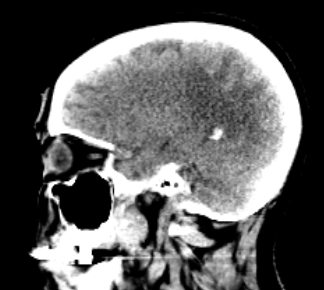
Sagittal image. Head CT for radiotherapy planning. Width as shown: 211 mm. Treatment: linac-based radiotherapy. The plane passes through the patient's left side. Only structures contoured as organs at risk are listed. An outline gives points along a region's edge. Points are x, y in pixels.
- Left eye: outline 51,146 62,147 70,156 68,171 58,177 46,174 43,170 42,153 46,147.
- The left optic nerve is at outline 94,158 100,158 102,161 93,161.